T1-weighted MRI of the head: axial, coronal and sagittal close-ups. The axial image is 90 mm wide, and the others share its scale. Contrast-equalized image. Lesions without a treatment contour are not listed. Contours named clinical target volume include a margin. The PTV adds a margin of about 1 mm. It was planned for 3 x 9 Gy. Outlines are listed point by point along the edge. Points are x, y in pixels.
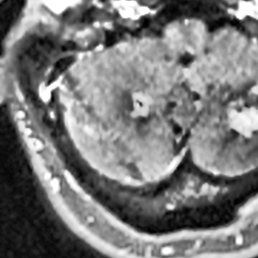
Axial: 6 mm across and 9 mm from front to back, outline (137, 91) (145, 93) (150, 98) (150, 105) (143, 117) (137, 117) (134, 114) (134, 94).
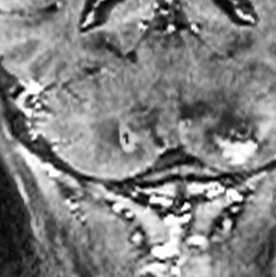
Coronal: 6 mm wide and 9 mm high, outline (124, 127) (134, 133) (136, 139) (132, 153) (125, 153) (120, 145) (120, 133).
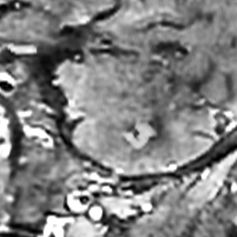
Sagittal: 10 mm from front to back and 9 mm high.
The metastasis in the right cerebellar hemisphere measures 6 mm from side to side, 10 mm from front to back and 9 mm in height, with a volume of 0.21 mL.